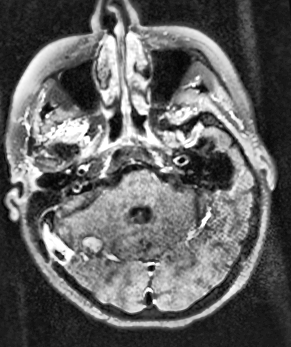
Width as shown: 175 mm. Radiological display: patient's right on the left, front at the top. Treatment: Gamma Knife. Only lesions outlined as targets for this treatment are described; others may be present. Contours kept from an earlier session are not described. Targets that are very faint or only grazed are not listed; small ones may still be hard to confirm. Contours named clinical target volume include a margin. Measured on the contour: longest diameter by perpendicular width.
Axial image. Planning MRI of the brain, T1. There is a metastasis in the right cerebellar hemisphere, 12 x 8 mm.